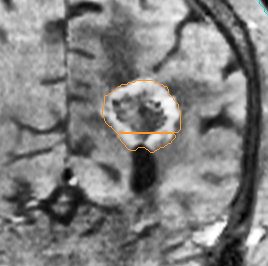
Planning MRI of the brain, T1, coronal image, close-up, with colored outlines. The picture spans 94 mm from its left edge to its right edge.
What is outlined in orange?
The gross tumor volume (GTV) of a metastasis in the left periventricular region.
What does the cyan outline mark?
The external contour of the head.